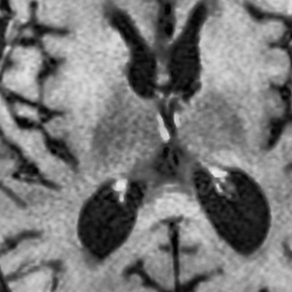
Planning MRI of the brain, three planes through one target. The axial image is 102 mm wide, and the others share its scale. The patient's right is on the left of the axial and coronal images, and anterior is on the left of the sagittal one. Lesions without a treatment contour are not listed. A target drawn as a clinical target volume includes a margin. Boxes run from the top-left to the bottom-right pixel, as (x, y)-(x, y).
Axial: 2 mm across and 5 mm from front to back.
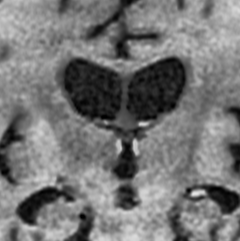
Coronal: 4 mm wide and 6 mm high, box (132, 139)-(142, 156).
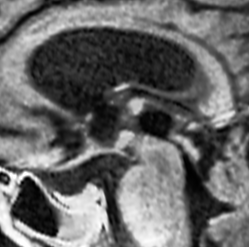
Sagittal: 6 mm from front to back and 5 mm high, box (125, 98)-(141, 113).
The tumor in or next to the ventricles measures 4 mm from side to side, 6 mm from front to back and 6 mm in height, with a volume of 0.05 mL.